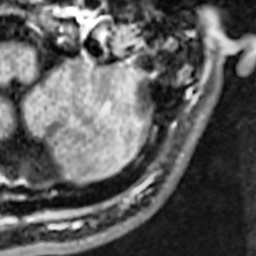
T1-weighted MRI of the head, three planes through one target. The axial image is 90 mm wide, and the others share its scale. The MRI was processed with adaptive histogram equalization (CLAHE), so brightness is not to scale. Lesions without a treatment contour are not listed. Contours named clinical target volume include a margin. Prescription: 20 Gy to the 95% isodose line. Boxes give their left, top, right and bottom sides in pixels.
Axial: 5 mm across and 6 mm from front to back, box left=98, top=101, right=112, bottom=118.
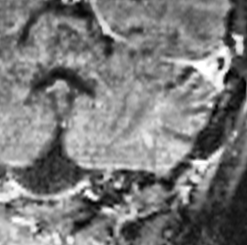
Coronal: 6 mm wide and 4 mm high, box left=137, top=134, right=155, bottom=145.
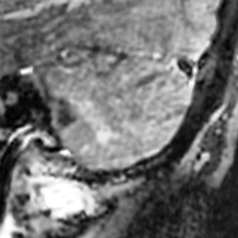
Sagittal: 6 mm from front to back and 4 mm high, box left=94, top=132, right=110, bottom=143.
- The metastasis in the left cerebellar hemisphere measures 6 mm from side to side, 6 mm from front to back and 4 mm in height, with a volume of 0.05 mL.